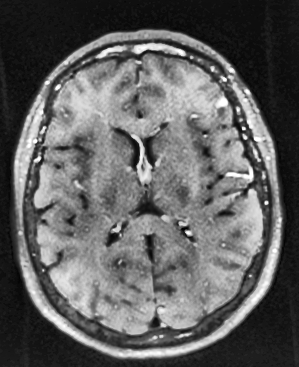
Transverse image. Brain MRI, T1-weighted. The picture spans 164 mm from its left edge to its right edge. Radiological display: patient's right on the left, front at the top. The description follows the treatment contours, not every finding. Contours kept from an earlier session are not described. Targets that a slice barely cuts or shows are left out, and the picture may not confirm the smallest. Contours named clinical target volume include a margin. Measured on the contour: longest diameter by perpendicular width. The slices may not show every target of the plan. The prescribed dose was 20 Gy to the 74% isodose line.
In the left frontal lobe, a metastasis of 7 x 6 mm.
- The metastasis in the left frontal lobe measures 7 mm from side to side, 7 mm from front to back and 4 mm in height, with a volume of 0.07 mL.